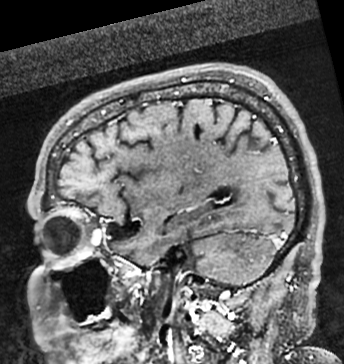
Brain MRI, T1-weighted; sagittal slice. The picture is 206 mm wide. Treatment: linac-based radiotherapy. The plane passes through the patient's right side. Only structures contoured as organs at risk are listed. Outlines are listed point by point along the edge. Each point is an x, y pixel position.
Position of the right lens: outline 44,233 49,236 49,240 50,241 50,245 49,246 46,246 44,243 44,240 42,237. The right eye is at outline 55,215 70,221 79,233 76,251 61,262 45,258 35,240 40,224.